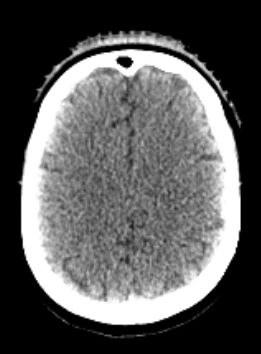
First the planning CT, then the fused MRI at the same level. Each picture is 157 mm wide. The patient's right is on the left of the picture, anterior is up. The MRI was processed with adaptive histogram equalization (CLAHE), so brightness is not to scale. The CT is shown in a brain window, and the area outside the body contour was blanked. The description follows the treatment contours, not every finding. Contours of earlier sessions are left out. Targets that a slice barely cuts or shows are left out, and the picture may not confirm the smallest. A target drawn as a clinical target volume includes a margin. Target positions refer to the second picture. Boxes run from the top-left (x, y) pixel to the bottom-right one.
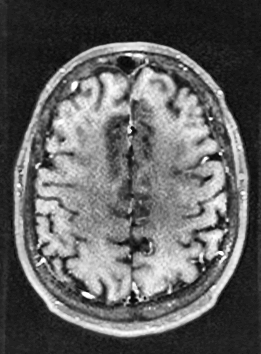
- There is a metastasis in the right frontal lobe, 5 mm, at box (57, 120) to (64, 127).